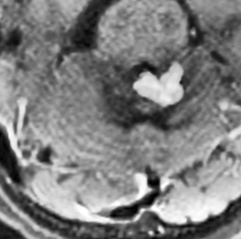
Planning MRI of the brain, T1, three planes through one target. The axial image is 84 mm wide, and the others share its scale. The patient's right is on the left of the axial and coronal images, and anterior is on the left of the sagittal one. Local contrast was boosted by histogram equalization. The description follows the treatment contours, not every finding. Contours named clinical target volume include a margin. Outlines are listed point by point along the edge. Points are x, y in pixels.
Axial: 17 mm across and 14 mm from front to back, outline 174,64 181,67 183,73 183,96 175,103 160,104 134,90 134,83 141,79 143,71 162,73 169,71.
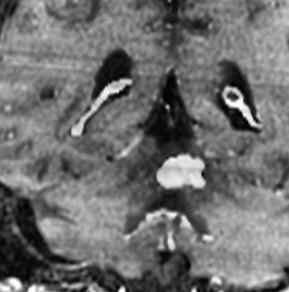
Coronal: 18 mm wide and 13 mm high, outline 176,153 181,153 183,156 192,156 194,159 201,159 205,162 202,175 206,177 208,185 204,187 203,191 198,191 190,185 183,185 181,188 163,188 158,181 158,168 169,159 174,159.
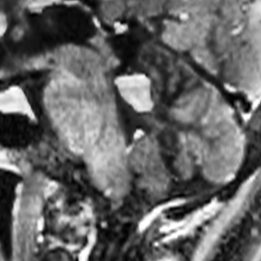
Sagittal: 13 mm from front to back and 13 mm high, outline 120,73 135,73 150,80 149,111 138,111 131,105 123,105 121,95 114,84 114,79.
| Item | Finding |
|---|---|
| Target | metastasis in the left cerebellar hemisphere, 18 x 15 x 15 mm, 1.5 mL |
| Nearby organ at risk | brainstem, touching |